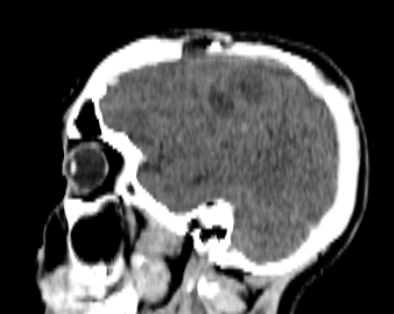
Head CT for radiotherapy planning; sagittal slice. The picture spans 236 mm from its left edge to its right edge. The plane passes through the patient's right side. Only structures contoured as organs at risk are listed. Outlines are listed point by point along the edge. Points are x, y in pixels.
Position of the right eye: outline 70,149 103,150 107,155 108,176 101,186 95,189 75,189 69,186 71,180 65,175 64,162 69,156. The right lens is at outline 71,162 77,163 77,172 73,179 71,179 71,169 72,168.